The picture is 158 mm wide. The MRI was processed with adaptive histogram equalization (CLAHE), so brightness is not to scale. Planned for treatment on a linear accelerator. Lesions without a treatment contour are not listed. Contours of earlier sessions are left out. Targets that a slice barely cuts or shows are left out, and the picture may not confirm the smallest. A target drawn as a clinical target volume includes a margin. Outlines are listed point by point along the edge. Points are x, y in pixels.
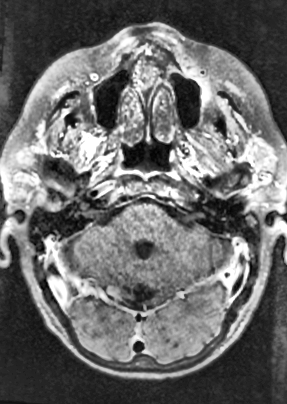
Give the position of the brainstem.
outline 133,206 159,207 167,212 173,228 164,243 150,240 124,244 121,242 116,234 116,219 125,208
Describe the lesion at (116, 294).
A metastasis in the right cerebellar hemisphere measures 11 x 6 mm.
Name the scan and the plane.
T1-weighted MRI of the head; transverse slice.